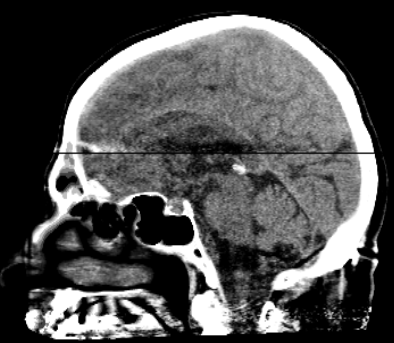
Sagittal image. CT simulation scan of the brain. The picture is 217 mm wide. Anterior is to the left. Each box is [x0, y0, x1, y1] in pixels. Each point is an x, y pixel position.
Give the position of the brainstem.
box [204, 173, 257, 289]
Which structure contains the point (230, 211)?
The brainstem.
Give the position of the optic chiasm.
box [174, 185, 186, 191]